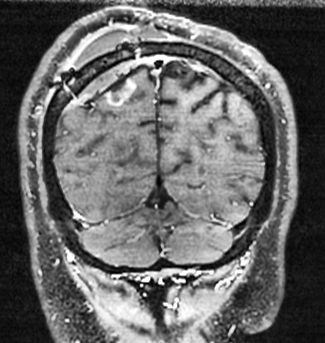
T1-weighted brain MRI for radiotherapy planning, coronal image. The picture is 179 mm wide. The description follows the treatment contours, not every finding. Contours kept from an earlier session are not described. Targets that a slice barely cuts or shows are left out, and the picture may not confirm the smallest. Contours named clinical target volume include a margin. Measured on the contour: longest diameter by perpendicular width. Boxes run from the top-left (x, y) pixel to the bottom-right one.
Findings: A metastasis in the right parietal lobe, 21 x 17 mm: box (103, 80) to (140, 111).
Impression: Metastasis in the right parietal lobe.